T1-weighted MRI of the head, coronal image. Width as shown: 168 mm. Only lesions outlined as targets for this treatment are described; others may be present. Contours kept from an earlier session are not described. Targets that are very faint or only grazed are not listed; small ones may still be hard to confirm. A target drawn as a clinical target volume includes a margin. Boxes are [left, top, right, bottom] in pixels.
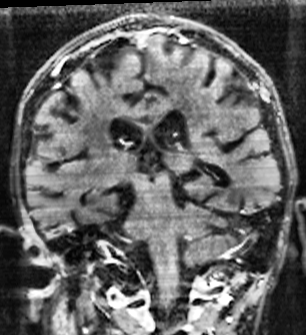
- There is a metastasis in the brainstem, 6 mm, at box [144, 193, 151, 202].